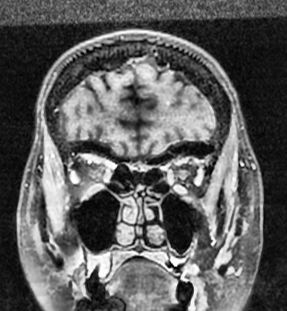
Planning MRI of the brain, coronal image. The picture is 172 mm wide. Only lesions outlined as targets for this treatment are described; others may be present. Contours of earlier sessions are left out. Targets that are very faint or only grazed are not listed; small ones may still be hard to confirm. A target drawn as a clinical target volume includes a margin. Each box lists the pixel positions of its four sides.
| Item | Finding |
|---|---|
| Target | metastasis in the left frontal lobe, 2 mm, box left=166, top=101, right=170, bottom=103 |